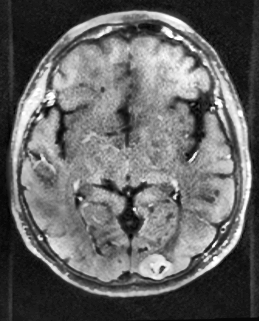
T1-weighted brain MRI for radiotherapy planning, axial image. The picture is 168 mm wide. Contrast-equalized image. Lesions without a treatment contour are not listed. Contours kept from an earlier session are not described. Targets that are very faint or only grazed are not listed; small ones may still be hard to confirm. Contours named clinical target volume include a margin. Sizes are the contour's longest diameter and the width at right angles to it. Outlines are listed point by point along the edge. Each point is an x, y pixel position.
- A metastasis in the left occipital lobe measures 24 x 17 mm; position: outline (152, 254) (163, 256) (167, 262) (170, 262) (173, 269) (172, 274) (159, 280) (140, 274) (137, 269) (138, 265).
- The brainstem is at outline (111, 144) (119, 145) (128, 156) (136, 147) (147, 154) (149, 176) (137, 187) (120, 189) (99, 175) (97, 155).